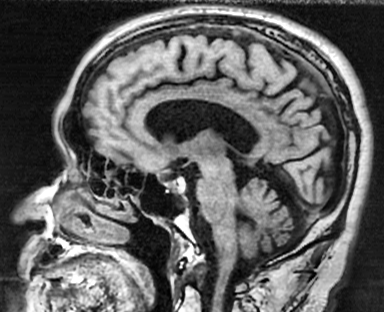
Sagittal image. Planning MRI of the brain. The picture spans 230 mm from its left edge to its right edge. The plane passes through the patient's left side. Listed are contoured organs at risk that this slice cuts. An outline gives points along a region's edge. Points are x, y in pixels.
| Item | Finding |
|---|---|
| Brainstem | outline 200,158 234,165 231,174 237,179 237,193 231,206 235,230 233,262 216,258 213,233 204,223 194,192 200,176 |
| Optic chiasm | outline 163,170 169,170 170,171 180,171 180,173 169,173 168,172 164,172 |